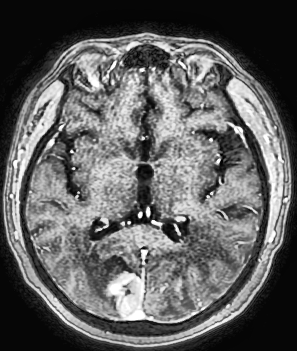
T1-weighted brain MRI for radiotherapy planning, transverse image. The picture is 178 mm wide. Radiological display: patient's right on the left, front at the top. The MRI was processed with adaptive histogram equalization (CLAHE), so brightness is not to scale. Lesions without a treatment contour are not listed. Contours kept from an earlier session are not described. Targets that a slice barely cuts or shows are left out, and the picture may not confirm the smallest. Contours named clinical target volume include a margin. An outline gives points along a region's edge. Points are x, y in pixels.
A metastasis in the right parieto-occipital region, 29 x 24 mm: outline (123, 272) (135, 273) (145, 285) (141, 307) (128, 321) (118, 313) (116, 301) (106, 294) (108, 283).